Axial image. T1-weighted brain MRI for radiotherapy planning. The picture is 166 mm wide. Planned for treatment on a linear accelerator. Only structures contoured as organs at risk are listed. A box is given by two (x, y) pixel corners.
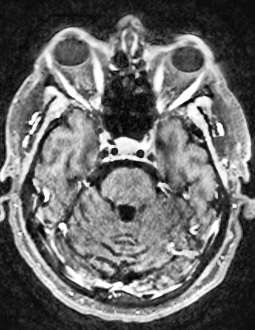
Position of the left eye: box (164, 37)-(205, 78). The left lens is at box (172, 43)-(187, 51). Position of the right eye: box (53, 29)-(96, 72). Position of the right lens: box (77, 35)-(90, 43). Position of the brainstem: box (98, 167)-(155, 207).